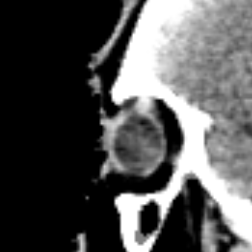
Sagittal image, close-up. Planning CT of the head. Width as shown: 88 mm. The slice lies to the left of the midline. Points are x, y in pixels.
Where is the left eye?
(131, 138)